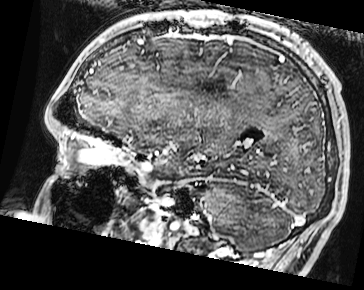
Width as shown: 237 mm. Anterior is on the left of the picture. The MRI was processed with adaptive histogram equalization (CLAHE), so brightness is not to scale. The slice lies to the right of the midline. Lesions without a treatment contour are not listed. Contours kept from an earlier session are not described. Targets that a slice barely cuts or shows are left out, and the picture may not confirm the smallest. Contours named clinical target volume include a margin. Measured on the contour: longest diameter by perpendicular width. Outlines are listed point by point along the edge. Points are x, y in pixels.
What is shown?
T1-weighted MRI of the head; sagittal slice.
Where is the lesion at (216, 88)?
A tumor of 37 x 30 mm lies in the right frontoparietal region.